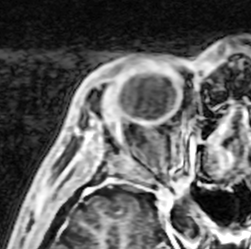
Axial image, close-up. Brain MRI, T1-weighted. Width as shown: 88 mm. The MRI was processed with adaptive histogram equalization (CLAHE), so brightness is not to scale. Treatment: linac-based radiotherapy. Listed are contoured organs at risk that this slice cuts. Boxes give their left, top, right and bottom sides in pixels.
Findings: Right eye: box left=117, top=70, right=183, bottom=134. Position of the optic chiasm: box left=193, top=209, right=207, bottom=228.